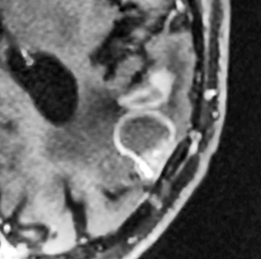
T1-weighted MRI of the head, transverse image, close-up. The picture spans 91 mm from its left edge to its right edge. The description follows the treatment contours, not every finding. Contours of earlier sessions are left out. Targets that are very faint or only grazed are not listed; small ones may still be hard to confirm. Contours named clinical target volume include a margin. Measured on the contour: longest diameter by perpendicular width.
Findings: A metastasis in the left parietal lobe measures 18 x 11 mm.
Impression: Metastasis in the left parietal lobe.